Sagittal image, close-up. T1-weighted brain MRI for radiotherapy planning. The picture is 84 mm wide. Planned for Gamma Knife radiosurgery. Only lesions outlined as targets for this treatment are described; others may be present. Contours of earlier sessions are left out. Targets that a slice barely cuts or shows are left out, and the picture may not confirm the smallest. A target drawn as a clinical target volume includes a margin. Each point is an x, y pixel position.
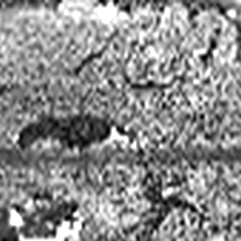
There is a metastasis, 8 x 6 mm, at (106, 13). Position of the optic chiasm: (39, 207).